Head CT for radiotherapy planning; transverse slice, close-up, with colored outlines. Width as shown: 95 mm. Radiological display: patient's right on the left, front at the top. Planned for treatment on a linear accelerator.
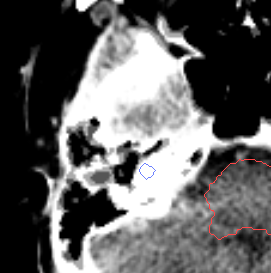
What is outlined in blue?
The right cochlea.
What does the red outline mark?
The brainstem.